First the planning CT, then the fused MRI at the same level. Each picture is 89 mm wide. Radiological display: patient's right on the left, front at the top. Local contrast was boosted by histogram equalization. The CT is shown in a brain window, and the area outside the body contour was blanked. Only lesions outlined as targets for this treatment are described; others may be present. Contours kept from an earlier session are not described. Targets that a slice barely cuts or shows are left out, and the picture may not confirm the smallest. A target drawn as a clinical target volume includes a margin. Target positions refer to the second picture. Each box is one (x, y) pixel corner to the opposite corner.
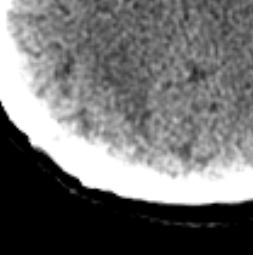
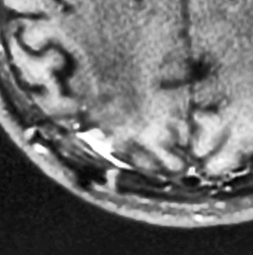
- A metastasis in the right parietal lobe measures 8 x 6 mm; position: box (89, 125) to (109, 140).